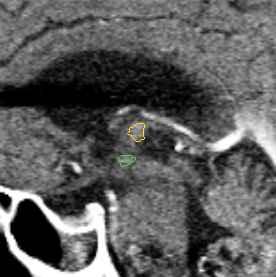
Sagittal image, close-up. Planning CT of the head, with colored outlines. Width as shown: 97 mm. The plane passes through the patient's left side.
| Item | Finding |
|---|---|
| Green | the gross tumor volume (GTV) of a tumor on the left |
| Yellow | the gross tumor volume (GTV) of a tumor in or next to the ventricles |